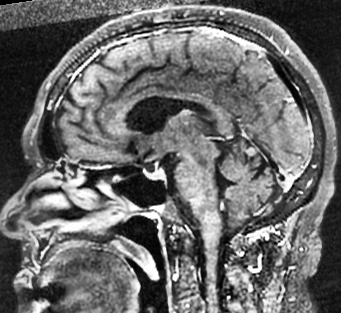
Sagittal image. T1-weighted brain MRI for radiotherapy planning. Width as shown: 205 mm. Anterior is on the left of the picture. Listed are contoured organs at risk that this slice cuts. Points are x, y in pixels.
Brainstem: (195, 170). Position of the optic chiasm: (149, 159).